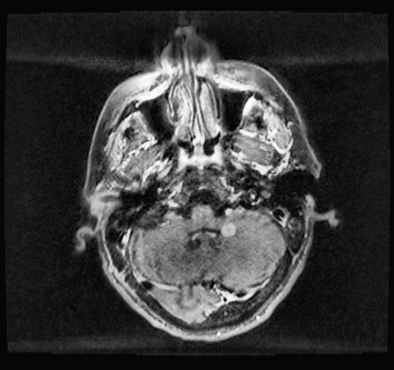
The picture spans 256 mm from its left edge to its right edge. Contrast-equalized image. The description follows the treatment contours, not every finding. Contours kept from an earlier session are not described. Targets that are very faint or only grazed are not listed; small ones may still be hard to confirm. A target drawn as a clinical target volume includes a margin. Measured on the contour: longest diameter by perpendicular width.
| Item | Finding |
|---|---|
| Study | Brain MRI, T1-weighted, axial image |
| Target | metastasis in the left cerebellar hemisphere, 10 mm |